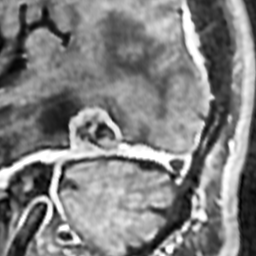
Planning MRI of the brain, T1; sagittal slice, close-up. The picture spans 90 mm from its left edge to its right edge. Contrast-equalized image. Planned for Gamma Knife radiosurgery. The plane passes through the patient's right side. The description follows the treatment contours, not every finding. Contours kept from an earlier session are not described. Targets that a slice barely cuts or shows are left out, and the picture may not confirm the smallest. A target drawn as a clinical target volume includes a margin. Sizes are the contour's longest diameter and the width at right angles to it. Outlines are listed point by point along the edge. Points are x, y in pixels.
A metastasis in the right temporal lobe, 19 mm: outline 97,107 109,114 122,139 114,145 75,155 69,136 71,120 77,113.